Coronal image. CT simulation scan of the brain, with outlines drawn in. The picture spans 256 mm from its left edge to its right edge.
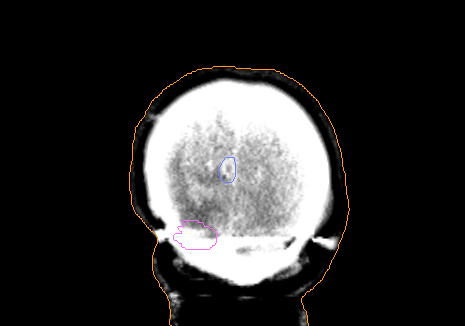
{"blue": "the gross tumor volume (GTV) of a metastasis in the right parieto-occipital region", "magenta": "the target contour of a resection cavity on the right", "orange": "the external contour of the head"}